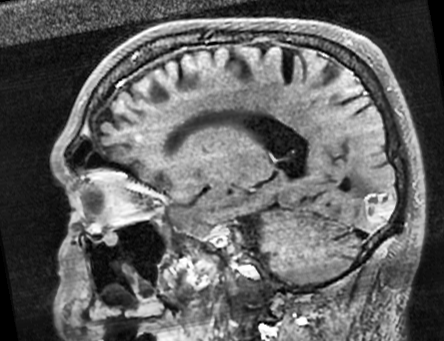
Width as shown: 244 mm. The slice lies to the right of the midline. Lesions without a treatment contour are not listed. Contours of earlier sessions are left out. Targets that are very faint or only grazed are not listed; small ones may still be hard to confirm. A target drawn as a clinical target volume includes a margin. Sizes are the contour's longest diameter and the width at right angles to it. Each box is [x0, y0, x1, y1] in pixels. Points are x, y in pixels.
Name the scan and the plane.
T1-weighted brain MRI for radiotherapy planning; sagittal slice.
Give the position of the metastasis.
There is a metastasis in the right occipital lobe, 20 x 18 mm, at box [364, 195, 397, 224].